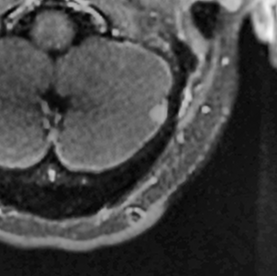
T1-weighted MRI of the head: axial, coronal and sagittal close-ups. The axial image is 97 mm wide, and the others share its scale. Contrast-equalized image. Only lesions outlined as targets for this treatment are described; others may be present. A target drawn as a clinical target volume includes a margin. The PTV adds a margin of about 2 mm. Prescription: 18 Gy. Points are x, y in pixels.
Axial: 6 mm across and 7 mm from front to back.
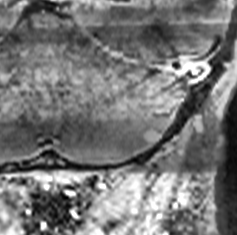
Coronal: 5 mm wide and 5 mm high, (152, 136).
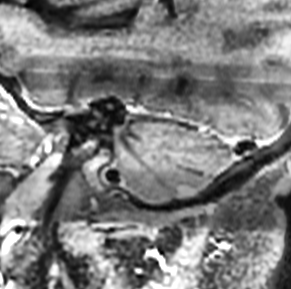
Sagittal: 7 mm from front to back and 4 mm high.
Target: a metastasis in the left cerebellar hemisphere, 6 x 7 x 5 mm (transverse, anteroposterior, craniocaudal), 0.08 mL.